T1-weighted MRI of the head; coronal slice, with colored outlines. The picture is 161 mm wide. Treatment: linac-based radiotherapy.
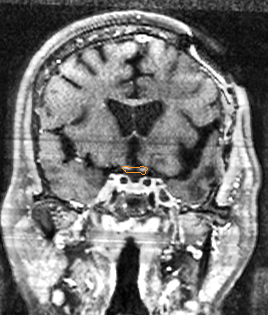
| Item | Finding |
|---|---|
| Orange | the optic chiasm |